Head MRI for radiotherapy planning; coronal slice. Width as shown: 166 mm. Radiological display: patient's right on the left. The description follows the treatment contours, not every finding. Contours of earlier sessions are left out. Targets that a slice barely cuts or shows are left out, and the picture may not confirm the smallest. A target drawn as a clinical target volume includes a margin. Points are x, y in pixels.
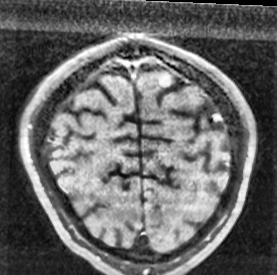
A metastasis in the left frontal lobe, 10 x 9 mm: (165, 81).